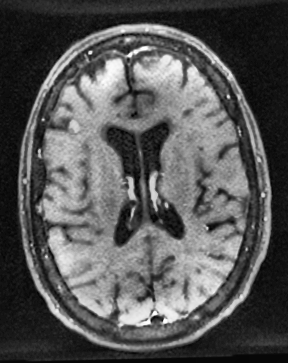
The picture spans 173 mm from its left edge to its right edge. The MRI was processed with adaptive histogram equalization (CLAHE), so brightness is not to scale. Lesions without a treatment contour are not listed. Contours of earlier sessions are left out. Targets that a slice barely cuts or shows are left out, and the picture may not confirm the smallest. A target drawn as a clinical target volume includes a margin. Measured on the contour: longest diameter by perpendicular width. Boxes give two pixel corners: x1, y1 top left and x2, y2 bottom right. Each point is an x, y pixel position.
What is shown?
Transverse image. Brain MRI, T1-weighted.
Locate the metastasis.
A metastasis in the right frontal lobe measures 9 x 7 mm; position: box x1=69 y1=119 x2=81 y2=133.